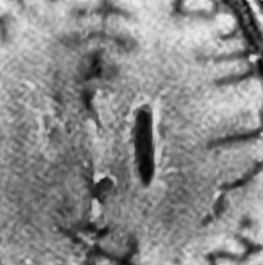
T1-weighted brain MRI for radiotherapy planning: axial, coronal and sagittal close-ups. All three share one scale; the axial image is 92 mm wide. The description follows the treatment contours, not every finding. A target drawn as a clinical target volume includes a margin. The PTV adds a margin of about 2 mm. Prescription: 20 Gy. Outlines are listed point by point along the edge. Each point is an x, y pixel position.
Axial: 5 mm across and 4 mm from front to back.
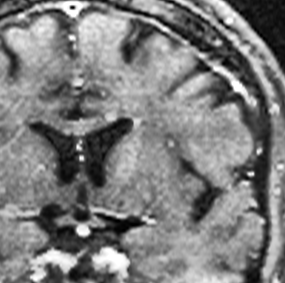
Coronal: 5 mm wide and 4 mm high, outline (110, 113) (118, 114) (118, 122) (115, 122) (113, 125) (104, 122) (104, 116).
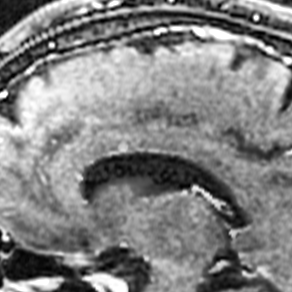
Sagittal: 4 mm from front to back and 4 mm high, outline (121, 145) (128, 145) (128, 157) (115, 153).
The metastasis in or next to the ventricles measures 5 mm from side to side, 4 mm from front to back and 4 mm in height, with a volume of 0.04 mL.